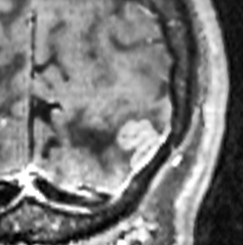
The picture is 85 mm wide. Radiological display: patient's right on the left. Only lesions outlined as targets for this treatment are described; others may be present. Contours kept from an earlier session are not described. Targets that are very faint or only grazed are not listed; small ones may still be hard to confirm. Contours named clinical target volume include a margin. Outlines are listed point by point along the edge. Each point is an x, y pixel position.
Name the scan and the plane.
Coronal image, close-up. T1-weighted brain MRI for radiotherapy planning.
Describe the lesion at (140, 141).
A metastasis of 17 mm lies on the left.